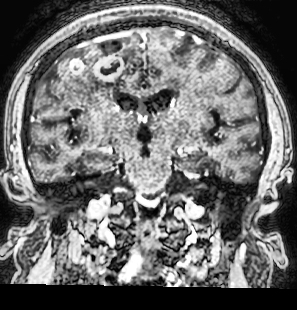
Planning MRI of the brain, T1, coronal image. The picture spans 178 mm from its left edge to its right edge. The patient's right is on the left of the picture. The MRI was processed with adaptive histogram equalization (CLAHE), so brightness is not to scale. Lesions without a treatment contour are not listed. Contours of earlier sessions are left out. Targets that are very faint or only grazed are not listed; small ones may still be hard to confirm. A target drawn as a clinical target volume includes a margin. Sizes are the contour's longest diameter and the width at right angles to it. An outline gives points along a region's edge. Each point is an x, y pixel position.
- A metastasis in the right frontal lobe measures 10 x 9 mm; position: outline 75,58 81,60 84,66 82,73 77,75 69,69 70,62.
- A metastasis in the right frontal lobe, 19 x 16 mm: outline 109,55 122,58 124,68 120,76 106,83 97,77 94,72 94,65 101,58.
- Brainstem: outline 123,136 142,139 173,138 181,141 180,150 171,159 176,179 159,188 152,188 137,185 127,178 118,176 117,168 122,159 108,143, leaving out outline 146,148 148,150 150,150 149,156 145,156 142,154 142,150.